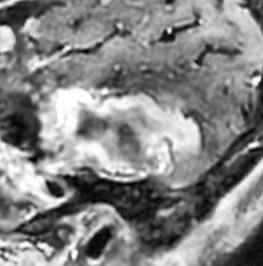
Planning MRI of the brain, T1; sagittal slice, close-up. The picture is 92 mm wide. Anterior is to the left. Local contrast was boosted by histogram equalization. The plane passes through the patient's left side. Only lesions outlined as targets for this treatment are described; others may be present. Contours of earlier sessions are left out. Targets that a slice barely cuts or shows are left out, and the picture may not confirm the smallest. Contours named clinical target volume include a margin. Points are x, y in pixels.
{"target": "clinical target volume in the left temporal lobe, 60 x 41 mm, (123, 139)"}